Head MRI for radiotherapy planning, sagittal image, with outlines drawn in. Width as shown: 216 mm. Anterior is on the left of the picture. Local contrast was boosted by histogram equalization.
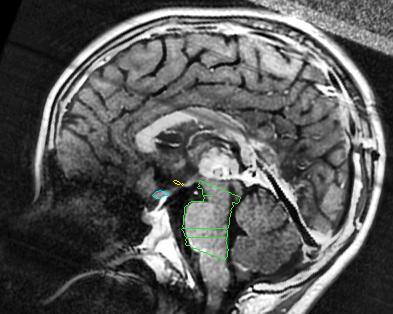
- Green: the brainstem.
- Cyan: the optic chiasm.
- Yellow: the right optic tract.